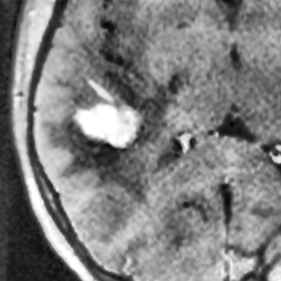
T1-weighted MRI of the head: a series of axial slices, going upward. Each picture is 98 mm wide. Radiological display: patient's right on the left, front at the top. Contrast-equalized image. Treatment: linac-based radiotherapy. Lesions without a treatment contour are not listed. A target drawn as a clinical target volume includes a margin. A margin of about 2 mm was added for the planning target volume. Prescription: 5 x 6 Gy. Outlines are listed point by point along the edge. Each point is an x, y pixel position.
Axial: 23 mm across and 24 mm from front to back, outline 89,80 106,86 114,94 115,104 120,109 131,106 141,113 141,131 132,149 120,150 107,141 87,138 74,122 78,109 108,102.
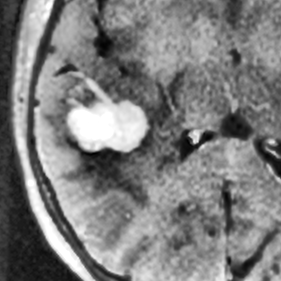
Axial: 28 mm across and 25 mm from front to back, outline 86,80 103,83 116,105 134,100 141,107 147,133 134,152 86,152 69,138 69,97.
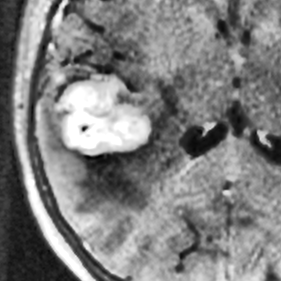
Axial: 33 mm across and 28 mm from front to back.
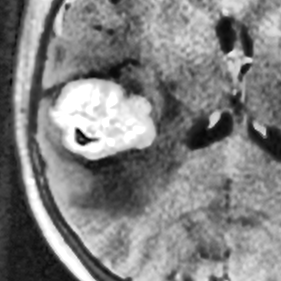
Axial: 37 mm across and 28 mm from front to back.
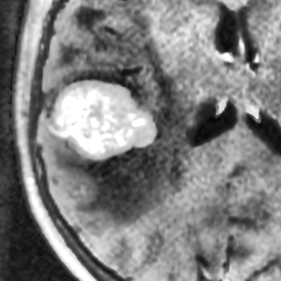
Axial: 37 mm across and 27 mm from front to back.
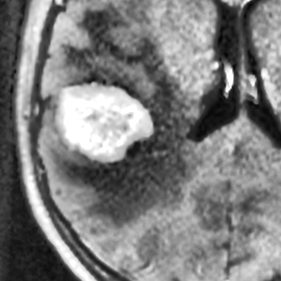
Axial: 33 mm across and 28 mm from front to back, outline 93,83 129,92 152,118 152,132 114,164 69,149 57,126 63,89.
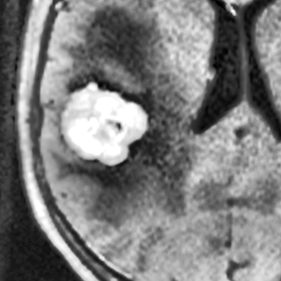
Axial: 29 mm across and 28 mm from front to back.
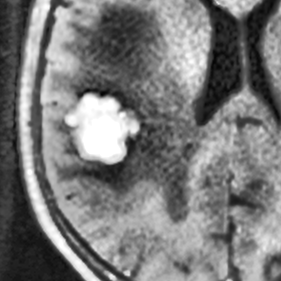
Axial: 23 mm across and 24 mm from front to back.
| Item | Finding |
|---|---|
| Target | metastasis on the right, 37 x 31 x 30 mm, 13.9 mL |